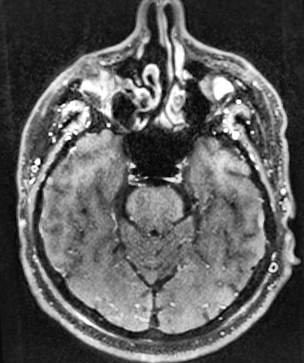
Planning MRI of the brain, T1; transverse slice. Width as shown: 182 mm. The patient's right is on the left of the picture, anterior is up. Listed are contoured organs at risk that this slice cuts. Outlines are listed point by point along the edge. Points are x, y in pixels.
{"brainstem": "outline 140,185 171,185 182,196 183,215 168,231 146,232 131,219 127,201"}